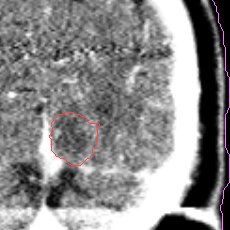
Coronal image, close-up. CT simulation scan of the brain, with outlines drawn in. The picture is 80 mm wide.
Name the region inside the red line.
The gross tumor volume (GTV) of a metastasis on the left.
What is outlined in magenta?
The external contour of the head.